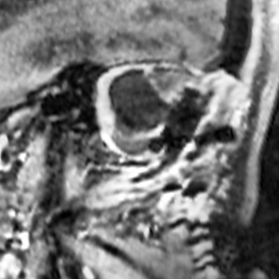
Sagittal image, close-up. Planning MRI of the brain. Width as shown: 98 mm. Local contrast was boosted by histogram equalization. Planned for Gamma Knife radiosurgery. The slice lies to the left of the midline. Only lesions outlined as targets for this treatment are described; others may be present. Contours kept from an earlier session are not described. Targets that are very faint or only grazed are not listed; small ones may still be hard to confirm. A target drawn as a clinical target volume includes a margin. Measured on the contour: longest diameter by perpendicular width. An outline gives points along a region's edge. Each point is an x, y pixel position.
Findings: A resection cavity in the left cerebellar hemisphere, 45 x 33 mm: outline (167, 55) (174, 62) (159, 71) (164, 77) (159, 84) (166, 89) (185, 76) (214, 83) (219, 87) (214, 94) (218, 99) (213, 101) (218, 107) (212, 113) (217, 122) (199, 137) (150, 137) (148, 130) (110, 135) (98, 132) (101, 108) (94, 102) (98, 73); outline (146, 139) (196, 139) (196, 143) (188, 152) (146, 162) (141, 158) (147, 153) (144, 151) (145, 143) (149, 142).
Impression: Surgical cavity in the left cerebellar hemisphere.